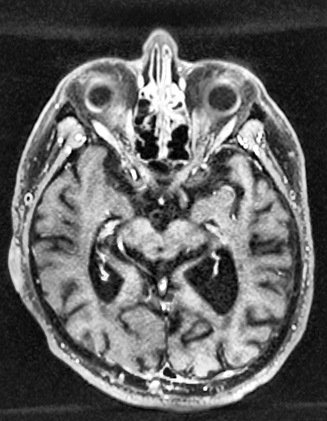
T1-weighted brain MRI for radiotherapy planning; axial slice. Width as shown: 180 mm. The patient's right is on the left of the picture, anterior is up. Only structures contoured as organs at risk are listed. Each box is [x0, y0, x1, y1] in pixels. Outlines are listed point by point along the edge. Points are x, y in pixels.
- Right optic nerve: outline 115,122 120,124 121,129 126,134 132,150 140,160 140,166 132,165 126,151 120,145 120,138 114,127.
- Position of the left eye: box [203, 79, 239, 115].
- The left optic nerve is at box [194, 129, 214, 158].
- Position of the optic chiasm: box [152, 182, 176, 202].
- Brainstem: box [112, 215, 208, 259].
- Position of the right eye: box [91, 83, 115, 109].